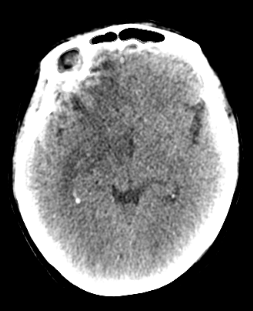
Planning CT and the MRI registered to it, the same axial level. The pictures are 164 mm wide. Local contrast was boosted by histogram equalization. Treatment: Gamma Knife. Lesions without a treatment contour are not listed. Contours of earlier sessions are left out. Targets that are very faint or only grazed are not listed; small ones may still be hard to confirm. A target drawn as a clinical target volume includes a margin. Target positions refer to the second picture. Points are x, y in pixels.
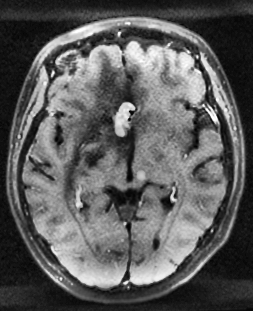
- A metastasis in or next to the ventricles measures 23 x 12 mm; position: (122, 116).
- There is a metastasis on the left, 6 mm, at (141, 175).